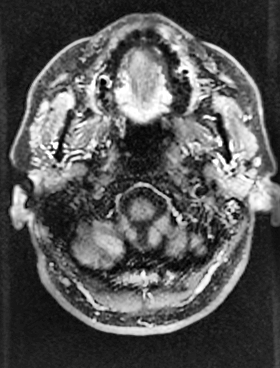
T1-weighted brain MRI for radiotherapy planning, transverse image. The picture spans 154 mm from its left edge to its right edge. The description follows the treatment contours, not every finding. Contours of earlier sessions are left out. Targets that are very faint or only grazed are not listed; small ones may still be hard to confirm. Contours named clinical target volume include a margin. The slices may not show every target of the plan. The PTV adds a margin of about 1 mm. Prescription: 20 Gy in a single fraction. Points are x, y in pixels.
There is a metastasis in the right cerebellar hemisphere, 18 x 9 mm, at (114, 244).
The plan has a single target. The metastasis in the right cerebellar hemisphere measures 17 mm from side to side, 13 mm from front to back and 9 mm in height, with a volume of 0.69 mL.